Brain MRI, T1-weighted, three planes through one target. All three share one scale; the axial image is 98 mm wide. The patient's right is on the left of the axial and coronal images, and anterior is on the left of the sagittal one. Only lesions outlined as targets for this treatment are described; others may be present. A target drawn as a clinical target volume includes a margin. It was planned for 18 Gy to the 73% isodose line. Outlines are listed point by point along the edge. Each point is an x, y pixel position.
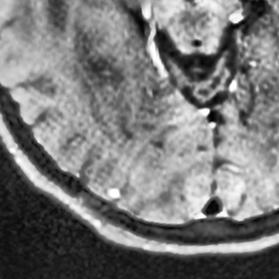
Axial: 4 mm across and 3 mm from front to back, outline (109, 189) (117, 189) (119, 191) (119, 198) (109, 198).
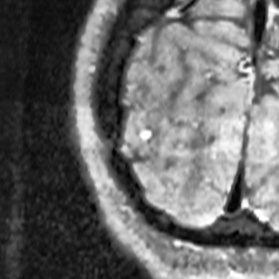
Coronal: 4 mm wide and 3 mm high.
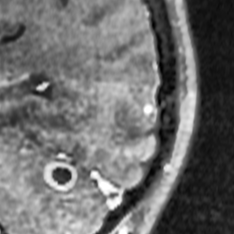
Sagittal: 3 mm from front to back and 3 mm high.
The metastasis in the right occipital lobe measures 4 mm from side to side, 3 mm from front to back and 3 mm in height, with a volume of 0.03 mL.